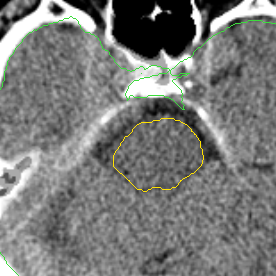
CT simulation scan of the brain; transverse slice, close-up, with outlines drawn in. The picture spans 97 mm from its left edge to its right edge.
- Green: the brain.
- Yellow: the brainstem.